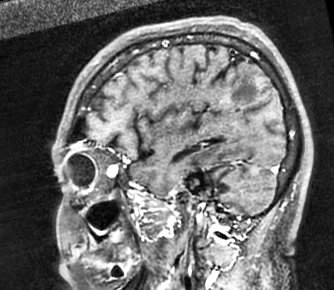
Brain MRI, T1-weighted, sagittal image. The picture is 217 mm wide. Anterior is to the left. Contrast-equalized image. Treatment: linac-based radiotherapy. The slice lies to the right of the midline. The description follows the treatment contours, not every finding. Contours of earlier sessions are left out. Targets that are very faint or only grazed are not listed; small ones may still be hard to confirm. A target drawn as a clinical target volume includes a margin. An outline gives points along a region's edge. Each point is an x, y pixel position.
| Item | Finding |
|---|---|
| Target 1 | metastasis in the right cerebellar hemisphere, 8 mm, outline (253, 169) (257, 169) (260, 172) (257, 180) (253, 180) (249, 177) (249, 172) |
| Target 2 | metastasis in the right parietal lobe, 7 x 4 mm, outline (257, 80) (263, 80) (265, 82) (263, 85) (254, 84); outline (260, 86) (267, 86) (263, 92) (257, 92) (257, 88) |